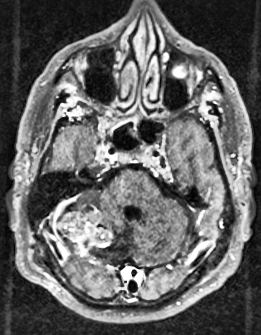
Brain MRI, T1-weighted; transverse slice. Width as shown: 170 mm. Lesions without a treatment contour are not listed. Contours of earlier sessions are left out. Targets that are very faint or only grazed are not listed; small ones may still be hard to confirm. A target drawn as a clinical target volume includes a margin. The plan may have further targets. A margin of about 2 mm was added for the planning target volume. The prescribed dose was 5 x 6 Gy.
A clinical target volume in the right posterior fossa measures 39 x 35 mm.
One target was outlined. The clinical target volume in the right posterior fossa measures 38 mm from side to side, 42 mm from front to back and 36 mm in height, with a volume of 13.5 mL.